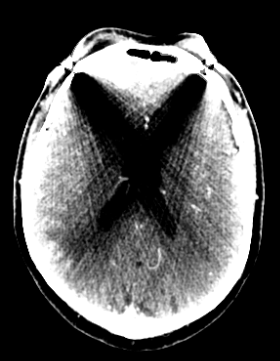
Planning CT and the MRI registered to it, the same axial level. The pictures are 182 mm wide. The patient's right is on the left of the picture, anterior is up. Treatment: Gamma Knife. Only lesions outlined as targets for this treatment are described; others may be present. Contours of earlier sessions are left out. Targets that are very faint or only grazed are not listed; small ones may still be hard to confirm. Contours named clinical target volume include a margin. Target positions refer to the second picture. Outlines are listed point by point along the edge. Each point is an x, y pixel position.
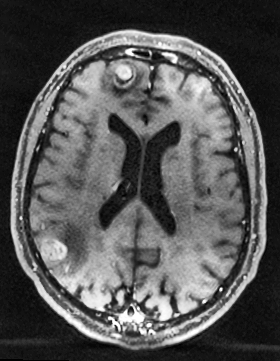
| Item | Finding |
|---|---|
| Target 1 | metastasis in the right parietal lobe, 19 x 16 mm, outline 47,237 59,240 66,247 68,253 64,260 52,262 43,258 42,241 |
| Target 2 | metastasis in the right frontal lobe, 13 x 10 mm, outline 124,63 136,71 129,80 122,80 116,74 116,68 |